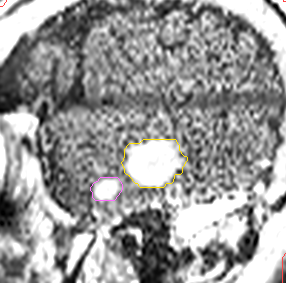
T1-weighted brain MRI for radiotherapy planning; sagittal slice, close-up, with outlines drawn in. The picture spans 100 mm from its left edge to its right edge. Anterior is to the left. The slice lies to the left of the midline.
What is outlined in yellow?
The gross tumor volume (GTV) of a metastasis on the left.
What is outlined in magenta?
The gross tumor volume (GTV) of a metastasis on the left.
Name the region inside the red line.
The external contour of the head.